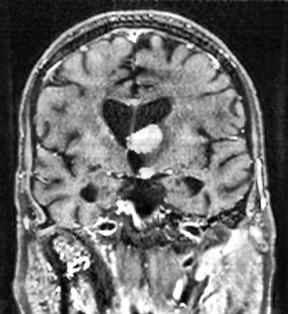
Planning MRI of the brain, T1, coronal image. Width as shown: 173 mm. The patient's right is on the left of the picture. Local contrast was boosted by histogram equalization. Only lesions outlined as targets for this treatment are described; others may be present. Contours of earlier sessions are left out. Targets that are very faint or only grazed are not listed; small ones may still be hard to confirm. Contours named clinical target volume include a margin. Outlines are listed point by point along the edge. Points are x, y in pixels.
{"target 1": "tumor in or next to the ventricles, 22 x 15 mm, outline (149, 123) (156, 123) (159, 125) (160, 132) (163, 133) (158, 146) (148, 153) (142, 153) (141, 151) (136, 153) (135, 150) (129, 148) (128, 145) (132, 142) (133, 133) (136, 131) (142, 131) (143, 130) (141, 128) (144, 128)", "target 2": "tumor on the left, 12 x 8 mm, outline (141, 166) (145, 168) (152, 168) (154, 170) (153, 175) (149, 178) (136, 178) (141, 174) (139, 170)"}